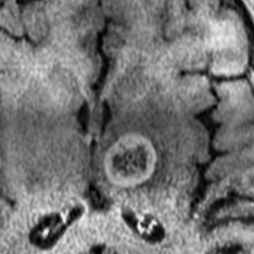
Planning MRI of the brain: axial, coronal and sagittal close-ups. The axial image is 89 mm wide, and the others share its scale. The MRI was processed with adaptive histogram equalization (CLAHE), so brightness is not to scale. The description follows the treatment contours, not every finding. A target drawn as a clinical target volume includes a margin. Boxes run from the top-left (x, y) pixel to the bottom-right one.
Axial: 18 mm across and 18 mm from front to back, box (107, 135) to (157, 187).
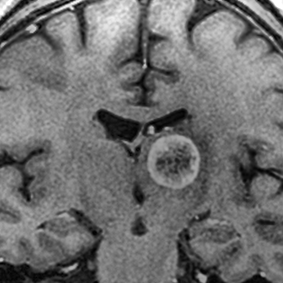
Coronal: 18 mm wide and 19 mm high, box (150, 136) to (201, 191).
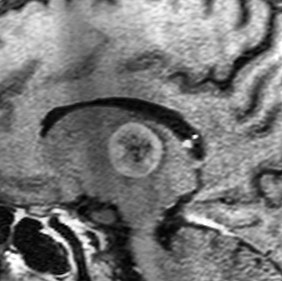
Sagittal: 18 mm from front to back and 19 mm high, box (111, 125) to (163, 179).
Target: a metastasis in the left thalamus, 18 x 19 x 19 mm (transverse, anteroposterior, craniocaudal), 3.2 mL.